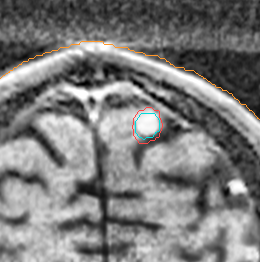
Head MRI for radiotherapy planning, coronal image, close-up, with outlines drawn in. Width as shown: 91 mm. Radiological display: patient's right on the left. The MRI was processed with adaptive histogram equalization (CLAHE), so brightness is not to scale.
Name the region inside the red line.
The planning target volume (PTV).
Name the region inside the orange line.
The external contour of the head.
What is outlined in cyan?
The gross tumor volume (GTV) of a metastasis in the left frontal lobe.